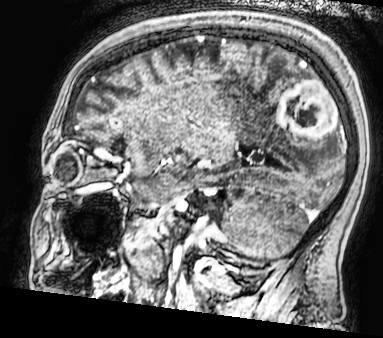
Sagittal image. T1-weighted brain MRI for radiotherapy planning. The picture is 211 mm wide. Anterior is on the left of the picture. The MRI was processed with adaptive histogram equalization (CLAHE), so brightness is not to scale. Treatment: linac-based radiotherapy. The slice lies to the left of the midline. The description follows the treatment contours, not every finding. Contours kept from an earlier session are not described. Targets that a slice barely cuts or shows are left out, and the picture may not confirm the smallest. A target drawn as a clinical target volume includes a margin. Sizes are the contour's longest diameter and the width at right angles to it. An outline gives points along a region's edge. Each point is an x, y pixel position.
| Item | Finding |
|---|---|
| Target 1 | metastasis in the left frontal lobe, 8 mm |
| Target 2 | metastasis in the left parietal lobe, 34 x 33 mm |
| Left optic nerve | outline (112, 165) (118, 165) (114, 172) (101, 172) (98, 170) (98, 167) (110, 167) |
| Left eye | outline (61, 147) (76, 148) (87, 161) (86, 179) (70, 192) (48, 183) (42, 169) (51, 152) |